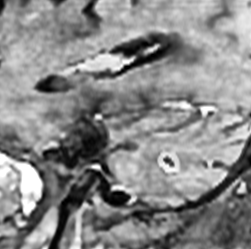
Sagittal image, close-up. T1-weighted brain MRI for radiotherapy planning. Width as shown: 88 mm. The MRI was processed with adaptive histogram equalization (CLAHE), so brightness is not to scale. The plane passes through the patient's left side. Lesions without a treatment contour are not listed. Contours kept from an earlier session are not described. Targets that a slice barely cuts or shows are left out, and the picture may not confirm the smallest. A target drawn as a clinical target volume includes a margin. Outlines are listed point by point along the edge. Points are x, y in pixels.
A metastasis in the left cerebellar hemisphere, 9 x 8 mm: outline (161, 150) (168, 150) (173, 156) (177, 156) (175, 173) (166, 174) (156, 165) (156, 156).